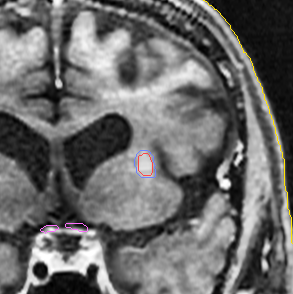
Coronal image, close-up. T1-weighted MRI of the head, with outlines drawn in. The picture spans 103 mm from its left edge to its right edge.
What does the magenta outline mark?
The optic chiasm.
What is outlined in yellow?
The external contour of the head.
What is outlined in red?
The gross tumor volume (GTV) of a metastasis in the left internal capsule.
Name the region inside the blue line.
The planning target volume (PTV).